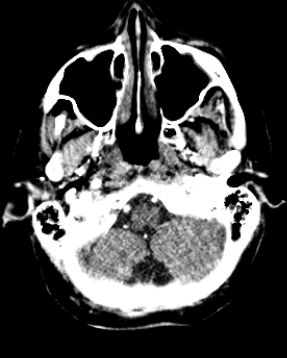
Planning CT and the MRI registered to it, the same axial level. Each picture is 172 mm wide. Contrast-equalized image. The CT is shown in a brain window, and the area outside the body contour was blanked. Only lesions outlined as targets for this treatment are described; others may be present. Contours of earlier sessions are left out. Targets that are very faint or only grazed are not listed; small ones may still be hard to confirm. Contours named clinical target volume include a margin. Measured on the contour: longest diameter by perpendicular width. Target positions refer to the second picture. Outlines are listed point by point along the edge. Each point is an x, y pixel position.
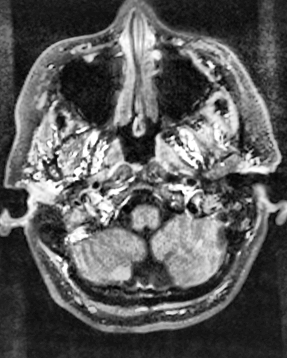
Findings: A metastasis in the right cerebellar hemisphere measures 12 x 9 mm; position: outline 118,266 130,267 131,276 129,279 118,280 112,277 112,271. A metastasis in the left cerebellar hemisphere, 7 x 4 mm: outline 198,240 203,240 203,246 196,249 195,245.